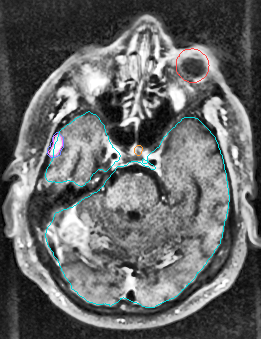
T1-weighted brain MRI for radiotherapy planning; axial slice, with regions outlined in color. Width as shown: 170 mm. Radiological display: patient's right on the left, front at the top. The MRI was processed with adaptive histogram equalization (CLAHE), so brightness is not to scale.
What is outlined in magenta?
The gross tumor volume (GTV) of a metastasis in the right temporal lobe.
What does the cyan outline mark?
The brain.
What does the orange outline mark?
The pituitary gland.
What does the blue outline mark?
The planning target volume (PTV).
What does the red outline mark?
The left eye.